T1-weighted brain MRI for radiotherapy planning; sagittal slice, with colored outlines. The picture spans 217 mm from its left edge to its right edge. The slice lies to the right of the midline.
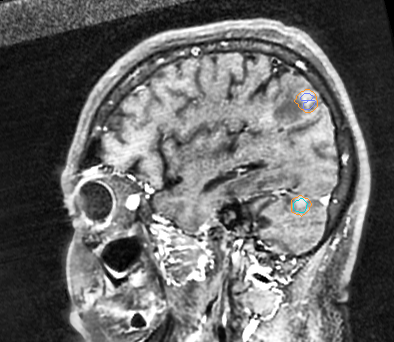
- Cyan: the gross tumor volume (GTV) of a metastasis in the right cerebellar hemisphere.
- Green: the planning target volume (PTV).
- Magenta: the planning target volume (PTV).
- Orange: the combined planning target volume of several targets.
- Blue: the gross tumor volume (GTV) of a metastasis in the right parietal lobe.